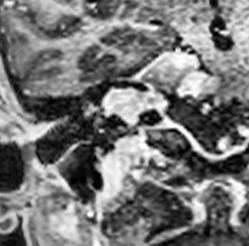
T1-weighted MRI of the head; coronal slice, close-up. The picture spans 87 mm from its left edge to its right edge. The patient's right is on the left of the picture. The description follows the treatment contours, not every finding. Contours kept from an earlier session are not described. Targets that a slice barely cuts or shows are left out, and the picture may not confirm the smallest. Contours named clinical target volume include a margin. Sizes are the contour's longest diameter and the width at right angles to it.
- A tumor of 57 x 31 mm lies on the right.